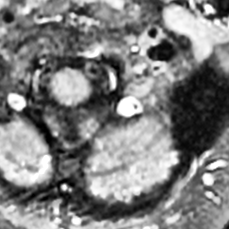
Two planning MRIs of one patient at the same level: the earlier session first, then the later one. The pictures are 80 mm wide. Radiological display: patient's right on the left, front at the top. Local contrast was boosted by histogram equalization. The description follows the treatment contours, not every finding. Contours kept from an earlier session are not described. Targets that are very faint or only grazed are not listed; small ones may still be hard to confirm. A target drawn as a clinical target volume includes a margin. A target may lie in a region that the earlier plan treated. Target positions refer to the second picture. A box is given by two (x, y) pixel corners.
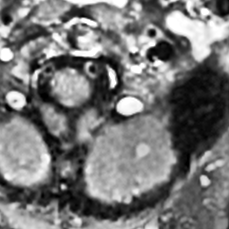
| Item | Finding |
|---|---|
| Target 1 | new metastasis in the left cerebellar hemisphere, 7 x 5 mm, position box (134, 146)-(150, 163), not a target earlier |